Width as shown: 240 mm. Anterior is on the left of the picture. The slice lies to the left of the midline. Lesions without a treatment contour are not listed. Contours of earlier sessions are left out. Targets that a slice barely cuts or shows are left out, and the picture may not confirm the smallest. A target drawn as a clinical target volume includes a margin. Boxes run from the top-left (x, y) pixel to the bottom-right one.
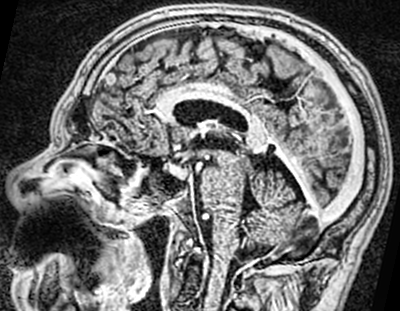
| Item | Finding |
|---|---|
| Study | Brain MRI, T1-weighted, sagittal image |
| Target | metastasis in the left frontal lobe, 10 x 8 mm, box (108, 72) to (120, 86) |